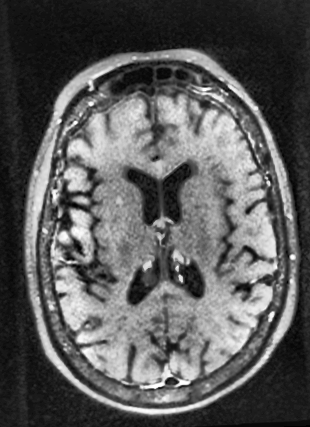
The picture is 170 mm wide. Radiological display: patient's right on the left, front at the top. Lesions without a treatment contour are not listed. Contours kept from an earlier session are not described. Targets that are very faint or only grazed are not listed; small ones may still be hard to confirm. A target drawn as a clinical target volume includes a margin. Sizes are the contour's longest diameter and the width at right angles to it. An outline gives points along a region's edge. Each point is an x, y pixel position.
- Transverse image. T1-weighted brain MRI for radiotherapy planning.
- A metastasis in the right thalamus, 4 mm: outline (118, 199) (121, 199) (123, 203) (121, 205) (117, 204) (117, 200).